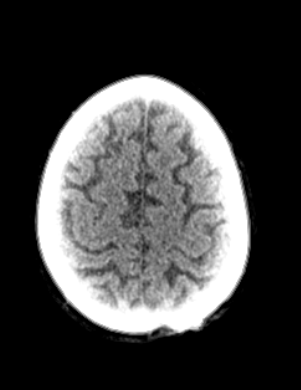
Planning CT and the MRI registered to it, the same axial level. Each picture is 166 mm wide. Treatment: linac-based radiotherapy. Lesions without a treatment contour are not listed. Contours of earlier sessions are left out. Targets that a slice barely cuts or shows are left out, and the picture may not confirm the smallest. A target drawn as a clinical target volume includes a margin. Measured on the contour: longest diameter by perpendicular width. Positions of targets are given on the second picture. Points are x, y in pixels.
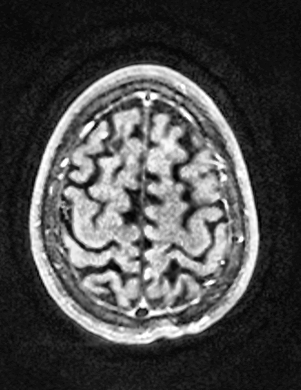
{"target": "metastasis in the right frontal lobe, 6 mm, (103, 135)"}